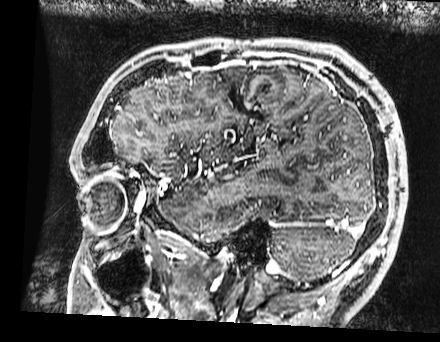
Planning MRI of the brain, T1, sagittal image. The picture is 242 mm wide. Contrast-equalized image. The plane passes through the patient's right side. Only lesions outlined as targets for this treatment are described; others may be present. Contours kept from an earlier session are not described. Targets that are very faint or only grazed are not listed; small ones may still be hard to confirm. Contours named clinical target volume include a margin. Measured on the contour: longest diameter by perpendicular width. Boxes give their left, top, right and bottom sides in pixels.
A tumor in the right frontoparietal region, 23 x 20 mm: box left=242, top=75, right=277, bottom=112. Position of the right lens: box left=87, top=195, right=99, bottom=213. Position of the right eye: box left=80, top=177, right=130, bottom=224.